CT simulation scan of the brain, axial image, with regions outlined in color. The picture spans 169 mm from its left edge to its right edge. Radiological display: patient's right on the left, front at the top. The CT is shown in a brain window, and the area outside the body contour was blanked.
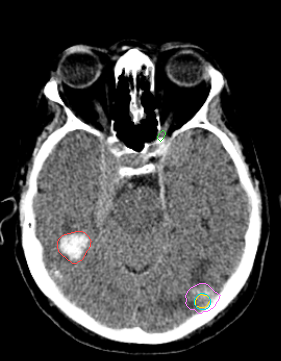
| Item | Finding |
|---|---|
| Red | the gross tumor volume (GTV) of a metastasis in the right temporal lobe |
| Yellow | the contour of a metastasis on the left, treated in an earlier session |
| Magenta | the gross tumor volume (GTV) of a metastasis on the left |
| Cyan | the prescription isodose surface of an earlier Gamma Knife session (20 Gy, 57% line) |
| Green | the left optic nerve |